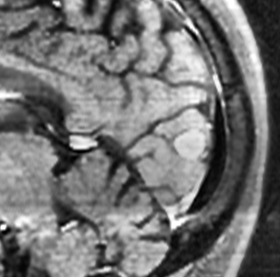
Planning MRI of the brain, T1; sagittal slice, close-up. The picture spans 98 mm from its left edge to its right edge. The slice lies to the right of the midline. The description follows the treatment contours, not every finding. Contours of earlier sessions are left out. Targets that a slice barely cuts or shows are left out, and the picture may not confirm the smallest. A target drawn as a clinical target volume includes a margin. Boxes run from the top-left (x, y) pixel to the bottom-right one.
Findings: There is a metastasis in the right occipital lobe, 12 mm, at box (175, 133) to (205, 165).
Impression: Metastasis in the right occipital lobe.